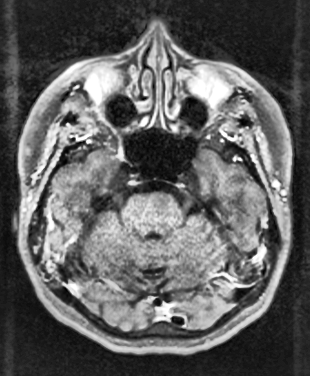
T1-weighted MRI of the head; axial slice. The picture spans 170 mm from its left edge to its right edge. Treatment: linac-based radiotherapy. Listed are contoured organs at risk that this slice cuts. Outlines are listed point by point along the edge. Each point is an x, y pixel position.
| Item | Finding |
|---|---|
| Brainstem | outline 156,192 169,193 178,201 180,224 163,232 138,235 122,221 122,206 135,194 |